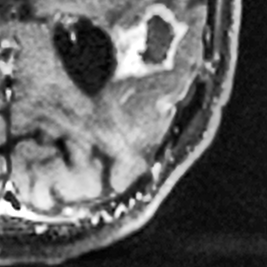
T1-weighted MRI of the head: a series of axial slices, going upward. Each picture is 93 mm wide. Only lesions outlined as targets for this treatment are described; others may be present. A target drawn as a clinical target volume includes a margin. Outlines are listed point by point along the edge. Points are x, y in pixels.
Axial: 7 mm across and 7 mm from front to back, outline 166,99 175,100 177,105 176,112 169,119 163,118 157,110 158,104.
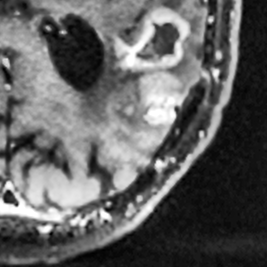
Axial: 14 mm across and 13 mm from front to back.
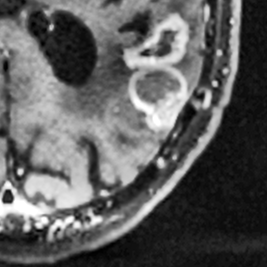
Axial: 14 mm across and 16 mm from front to back, outline 175,89 182,89 187,94 185,107 178,117 176,125 163,134 148,128 146,112 151,102 159,99 167,91.
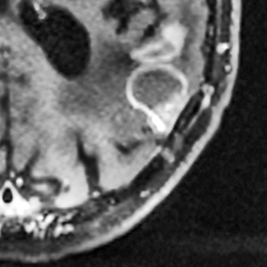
Axial: 14 mm across and 15 mm from front to back, outline 181,91 187,94 187,107 178,116 169,135 156,134 148,125 149,108 156,101.
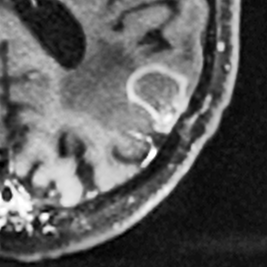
Axial: 13 mm across and 14 mm from front to back, outline 175,94 187,96 187,110 168,135 156,132 153,126 155,112.
Target: a metastasis in the left parietal lobe, 16 x 16 x 15 mm (transverse, anteroposterior, craniocaudal), 1.6 mL.